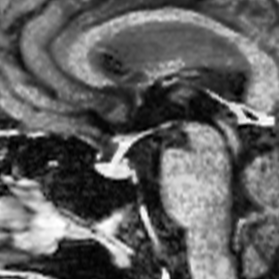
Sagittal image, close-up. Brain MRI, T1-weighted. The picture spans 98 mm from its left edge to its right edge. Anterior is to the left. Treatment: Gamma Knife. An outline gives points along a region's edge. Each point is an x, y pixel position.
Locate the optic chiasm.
outline 127,134 132,135 131,137 127,137 119,145 110,147 109,143 116,139 119,139